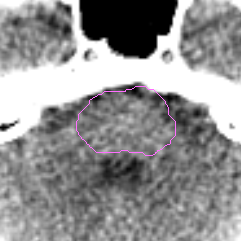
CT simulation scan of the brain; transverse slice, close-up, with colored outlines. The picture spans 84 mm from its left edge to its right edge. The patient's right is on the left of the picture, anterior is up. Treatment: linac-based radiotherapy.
{"magenta": "the brainstem"}